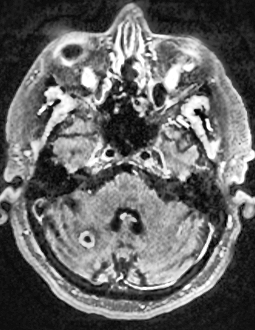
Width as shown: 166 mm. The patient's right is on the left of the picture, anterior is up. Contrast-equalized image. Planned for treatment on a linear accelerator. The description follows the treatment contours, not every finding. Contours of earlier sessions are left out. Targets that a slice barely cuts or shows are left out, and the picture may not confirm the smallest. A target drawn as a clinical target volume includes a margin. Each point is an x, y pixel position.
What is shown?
Brain MRI, T1-weighted, axial image.
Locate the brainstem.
(122, 188)
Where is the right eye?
(73, 50)
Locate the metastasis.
There is a metastasis in the right cerebellar hemisphere, 12 x 10 mm, at (86, 238).